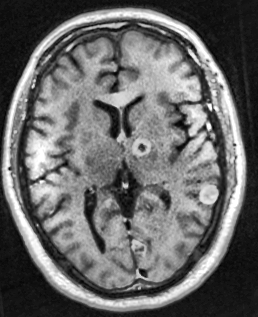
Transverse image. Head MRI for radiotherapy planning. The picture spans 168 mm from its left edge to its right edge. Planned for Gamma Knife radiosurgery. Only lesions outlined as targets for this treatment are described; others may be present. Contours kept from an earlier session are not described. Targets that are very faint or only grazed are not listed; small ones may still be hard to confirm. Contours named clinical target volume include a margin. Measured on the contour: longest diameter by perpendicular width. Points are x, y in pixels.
{"target": "metastasis in the left posterior temporal lobe, 14 x 12 mm, (209, 193)"}